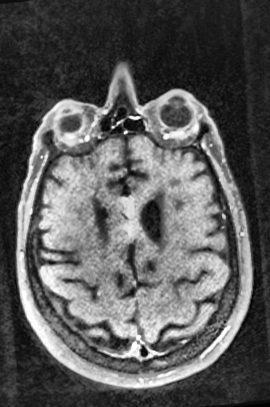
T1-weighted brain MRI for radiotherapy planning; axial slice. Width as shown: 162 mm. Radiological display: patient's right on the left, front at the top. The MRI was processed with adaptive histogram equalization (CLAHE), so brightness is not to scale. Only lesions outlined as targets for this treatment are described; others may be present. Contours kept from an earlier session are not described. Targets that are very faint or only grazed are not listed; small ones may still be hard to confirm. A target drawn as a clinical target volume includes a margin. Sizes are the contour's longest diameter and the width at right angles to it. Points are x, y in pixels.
There is a metastasis in the right precentral gyrus, 4 mm, at (97, 293). Right eye: (73, 118). Left eye: (175, 114).